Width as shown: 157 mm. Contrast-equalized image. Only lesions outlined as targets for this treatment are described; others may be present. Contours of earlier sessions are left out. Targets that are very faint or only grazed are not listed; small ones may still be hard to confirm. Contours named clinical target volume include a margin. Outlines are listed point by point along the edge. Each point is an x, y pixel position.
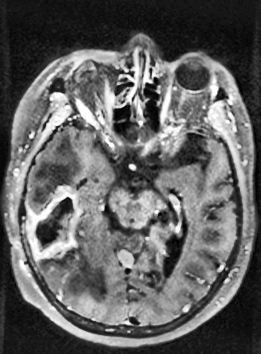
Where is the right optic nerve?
outline (97, 98) (100, 98) (101, 103) (103, 105) (104, 113) (106, 116) (106, 119) (108, 122) (108, 124) (115, 133) (116, 137) (123, 143) (123, 145) (125, 146) (125, 150) (122, 150) (120, 148) (116, 147) (114, 140) (107, 132) (104, 126) (104, 123) (101, 120) (101, 117) (98, 111)
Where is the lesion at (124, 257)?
A metastasis in the cerebellar vermis measures 14 x 10 mm.
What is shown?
Planning MRI of the brain, T1; axial slice.
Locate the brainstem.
outline (115, 190) (127, 190) (134, 199) (143, 191) (153, 191) (162, 198) (164, 210) (157, 212) (140, 229) (125, 228) (118, 224) (114, 212) (108, 205) (108, 199)